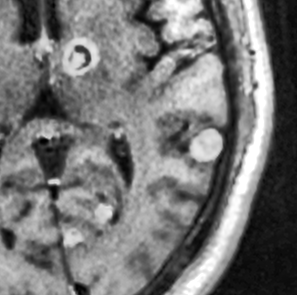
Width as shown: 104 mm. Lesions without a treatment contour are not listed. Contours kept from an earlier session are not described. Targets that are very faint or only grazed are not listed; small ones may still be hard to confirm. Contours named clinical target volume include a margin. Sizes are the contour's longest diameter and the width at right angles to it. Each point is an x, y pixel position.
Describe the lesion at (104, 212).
A metastasis in the left occipital lobe measures 8 mm.
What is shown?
Planning MRI of the brain; transverse slice, close-up.
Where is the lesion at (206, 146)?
In the left posterior temporal lobe, a metastasis of 12 x 10 mm.
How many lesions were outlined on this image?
Two.